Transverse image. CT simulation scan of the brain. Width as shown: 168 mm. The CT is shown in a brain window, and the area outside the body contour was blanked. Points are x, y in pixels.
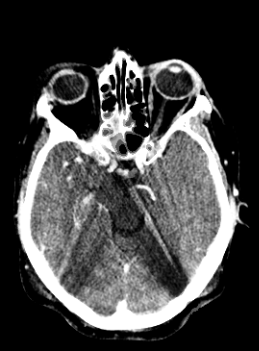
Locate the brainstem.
(127, 211)